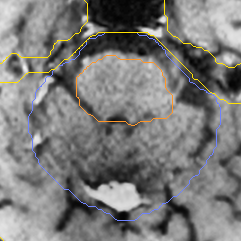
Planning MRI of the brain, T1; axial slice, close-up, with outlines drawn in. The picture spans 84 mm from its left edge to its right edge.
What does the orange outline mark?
The brainstem.
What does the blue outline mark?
The posterior fossa.
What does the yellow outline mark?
The brain.